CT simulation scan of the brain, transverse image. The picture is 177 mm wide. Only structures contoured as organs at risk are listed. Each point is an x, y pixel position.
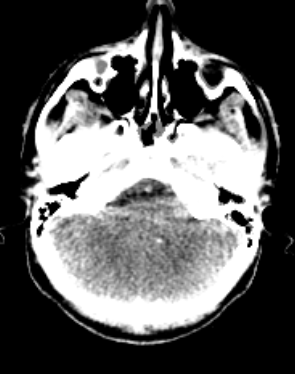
Position of the cochlea: (209, 192). Position of the brainstem: (141, 222).